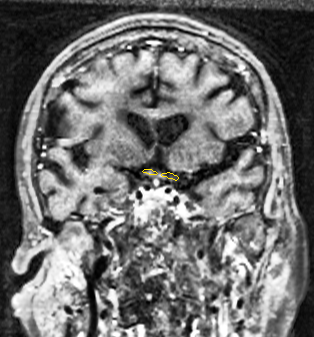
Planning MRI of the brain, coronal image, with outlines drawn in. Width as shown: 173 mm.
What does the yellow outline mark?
The optic chiasm.